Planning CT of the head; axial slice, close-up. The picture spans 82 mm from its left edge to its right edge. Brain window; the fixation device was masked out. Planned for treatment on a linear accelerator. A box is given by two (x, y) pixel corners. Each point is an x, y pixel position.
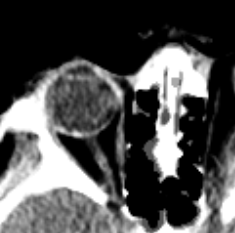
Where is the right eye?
box (42, 66)-(121, 138)
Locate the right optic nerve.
box (89, 138)-(95, 146); box (95, 148)-(113, 175)
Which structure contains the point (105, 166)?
The right optic nerve.